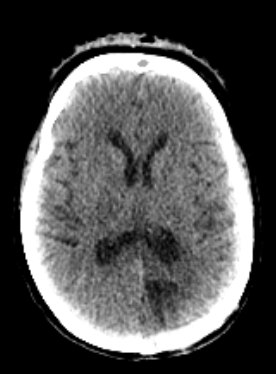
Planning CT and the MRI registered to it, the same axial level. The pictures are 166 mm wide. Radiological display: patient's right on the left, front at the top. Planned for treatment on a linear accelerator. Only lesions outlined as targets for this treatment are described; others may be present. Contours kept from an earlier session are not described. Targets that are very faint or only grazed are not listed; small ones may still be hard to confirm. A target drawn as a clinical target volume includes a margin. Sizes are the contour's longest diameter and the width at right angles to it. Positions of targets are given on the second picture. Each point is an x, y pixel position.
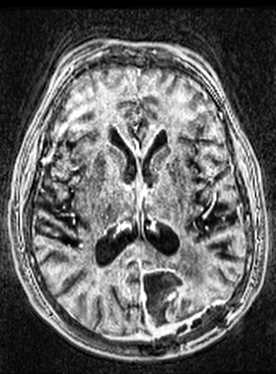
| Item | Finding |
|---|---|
| Target | clinical target volume around a surgical cavity in the left parieto-occipital region, 45 x 36 mm, (163, 294) |